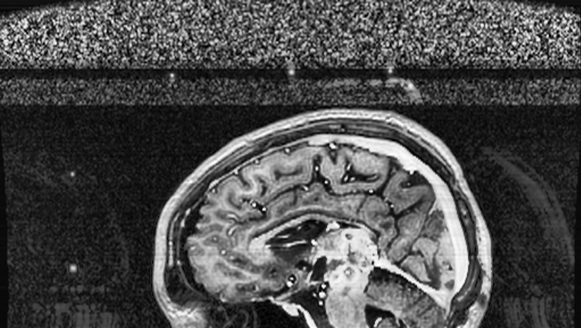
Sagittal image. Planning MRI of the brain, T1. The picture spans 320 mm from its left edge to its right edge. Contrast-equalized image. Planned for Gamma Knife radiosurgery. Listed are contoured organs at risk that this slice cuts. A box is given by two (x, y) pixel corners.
The right optic nerve is at box (272, 294)-(283, 300). Position of the right optic tract: box (296, 279)-(307, 287).